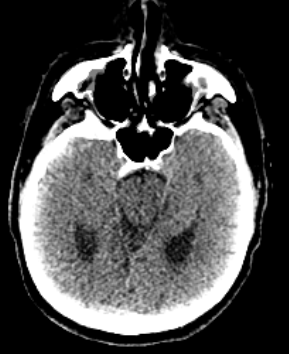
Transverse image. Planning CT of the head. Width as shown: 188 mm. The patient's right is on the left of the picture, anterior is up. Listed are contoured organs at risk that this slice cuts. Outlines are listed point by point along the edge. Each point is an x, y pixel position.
- Brainstem: outline 147,175 157,175 167,183 167,200 153,222 132,225 124,206 117,202 119,186 126,179.